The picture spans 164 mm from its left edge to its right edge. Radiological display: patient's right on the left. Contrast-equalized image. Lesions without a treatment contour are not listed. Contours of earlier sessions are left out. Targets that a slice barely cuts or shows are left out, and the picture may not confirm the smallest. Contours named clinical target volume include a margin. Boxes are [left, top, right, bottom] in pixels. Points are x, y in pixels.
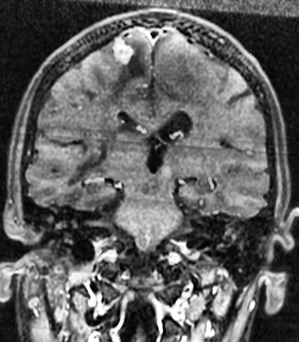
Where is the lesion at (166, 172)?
A metastasis on the left measures 6 mm.
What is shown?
T1-weighted brain MRI for radiotherapy planning, coronal image.
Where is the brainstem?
box [115, 174, 182, 242]
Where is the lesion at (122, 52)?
In the right frontal lobe, a metastasis of 15 x 10 mm.